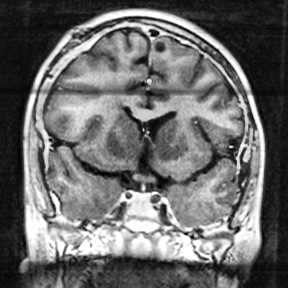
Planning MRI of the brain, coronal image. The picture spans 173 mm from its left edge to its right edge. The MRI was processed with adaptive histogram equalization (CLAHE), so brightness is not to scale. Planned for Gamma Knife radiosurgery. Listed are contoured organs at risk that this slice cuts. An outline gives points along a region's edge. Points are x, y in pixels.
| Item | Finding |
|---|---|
| Optic chiasm | outline 135,175 153,176 156,178 154,182 140,181 135,180 133,176 |